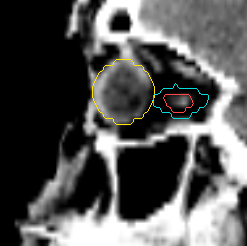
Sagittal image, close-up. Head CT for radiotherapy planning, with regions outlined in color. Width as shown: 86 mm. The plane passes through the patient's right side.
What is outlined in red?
The right optic nerve.
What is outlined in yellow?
The right eye.
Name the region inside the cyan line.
The planning risk volume of the optic apparatus, which adds a margin to it.